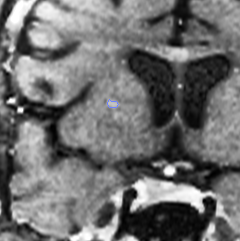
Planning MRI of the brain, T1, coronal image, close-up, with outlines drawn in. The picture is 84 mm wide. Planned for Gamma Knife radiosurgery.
{"blue": "the gross tumor volume (GTV) of a metastasis in the right thalamus"}